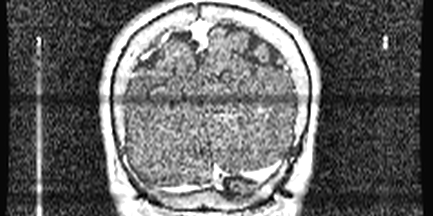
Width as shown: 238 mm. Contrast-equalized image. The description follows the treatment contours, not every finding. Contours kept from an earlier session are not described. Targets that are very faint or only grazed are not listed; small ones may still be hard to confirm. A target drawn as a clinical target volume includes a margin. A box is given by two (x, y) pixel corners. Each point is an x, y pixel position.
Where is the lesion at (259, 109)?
On the left, a metastasis of 5 mm.
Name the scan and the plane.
T1-weighted brain MRI for radiotherapy planning; coronal slice.